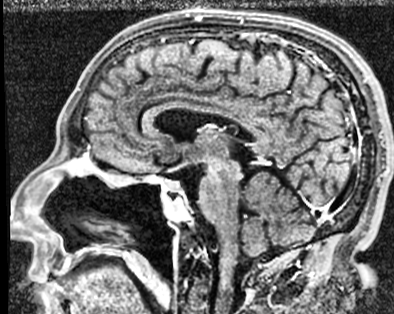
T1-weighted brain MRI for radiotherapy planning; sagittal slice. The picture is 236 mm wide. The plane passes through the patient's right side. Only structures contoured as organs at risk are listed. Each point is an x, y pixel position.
The optic chiasm is at (177, 166). Position of the brainstem: (218, 190).